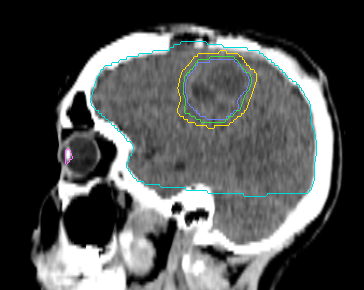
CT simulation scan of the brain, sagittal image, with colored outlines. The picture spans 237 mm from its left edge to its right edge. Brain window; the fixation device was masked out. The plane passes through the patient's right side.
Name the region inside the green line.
The clinical target volume (CTV).
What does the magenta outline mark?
The right lens.
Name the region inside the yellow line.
The planning target volume (PTV).
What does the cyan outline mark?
The brain.
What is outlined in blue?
The gross tumor volume (GTV) of a tumor in the right frontoparietal region.